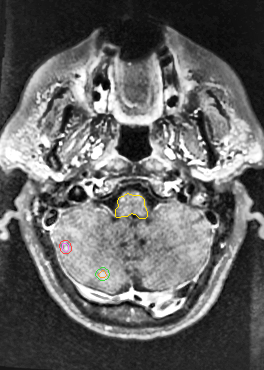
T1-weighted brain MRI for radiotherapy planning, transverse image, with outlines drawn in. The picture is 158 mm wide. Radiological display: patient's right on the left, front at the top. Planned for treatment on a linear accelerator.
{"magenta": "the gross tumor volume (GTV) of a metastasis in the right cerebellar hemisphere", "red": "the planning target volume (PTV)", "green": "the planning target volume (PTV)", "orange": "the gross tumor volume (GTV) of a metastasis in the right cerebellar hemisphere", "yellow": "the brainstem"}